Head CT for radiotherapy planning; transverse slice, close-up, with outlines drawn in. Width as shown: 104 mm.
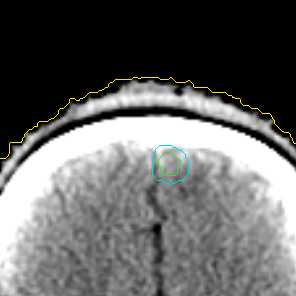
- Green: the gross tumor volume (GTV) of a metastasis in the left frontal lobe.
- Cyan: the combined planning target volume of several targets.
- Yellow: the external contour of the head.